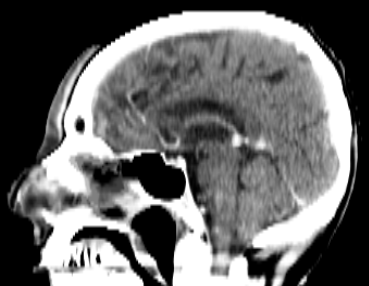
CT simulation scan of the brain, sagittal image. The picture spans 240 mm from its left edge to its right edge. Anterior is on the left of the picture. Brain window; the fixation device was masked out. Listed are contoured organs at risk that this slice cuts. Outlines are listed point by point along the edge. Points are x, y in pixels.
{"brainstem": "outline (205, 143) (234, 146) (239, 156) (238, 165) (234, 166) (234, 226) (227, 242) (216, 235) (213, 209) (197, 178) (196, 162) (207, 155)"}